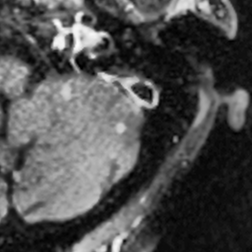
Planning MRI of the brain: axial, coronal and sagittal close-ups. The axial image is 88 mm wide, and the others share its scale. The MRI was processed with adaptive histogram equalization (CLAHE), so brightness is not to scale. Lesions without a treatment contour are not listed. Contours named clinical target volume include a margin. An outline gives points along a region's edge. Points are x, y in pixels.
Axial: 3 mm across and 3 mm from front to back, outline 123,123 126,125 126,130 119,134 117,124.
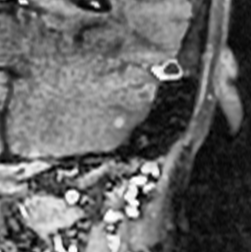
Coronal: 3 mm wide and 3 mm high, outline 118,119 123,119 124,124 117,127 116,121.
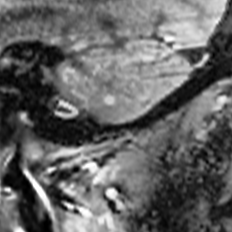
Sagittal: 3 mm from front to back and 3 mm high.
The metastasis in the left cerebellar hemisphere measures 3 mm from side to side, 4 mm from front to back and 3 mm in height, with a volume of 0.015 mL.